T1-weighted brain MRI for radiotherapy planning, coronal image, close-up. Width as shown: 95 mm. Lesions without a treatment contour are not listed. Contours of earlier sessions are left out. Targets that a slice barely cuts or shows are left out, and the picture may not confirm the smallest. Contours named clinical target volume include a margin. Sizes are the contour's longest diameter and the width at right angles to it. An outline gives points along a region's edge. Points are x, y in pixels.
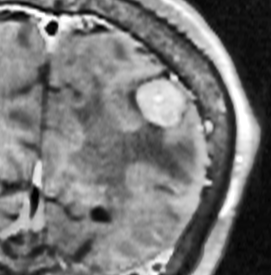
Findings: There is a metastasis in the left parietal lobe, 19 x 16 mm, at outline 146,83 174,83 180,90 184,103 179,124 152,124 145,117 138,101 138,89 143,89.
Impression: Metastasis in the left parietal lobe.